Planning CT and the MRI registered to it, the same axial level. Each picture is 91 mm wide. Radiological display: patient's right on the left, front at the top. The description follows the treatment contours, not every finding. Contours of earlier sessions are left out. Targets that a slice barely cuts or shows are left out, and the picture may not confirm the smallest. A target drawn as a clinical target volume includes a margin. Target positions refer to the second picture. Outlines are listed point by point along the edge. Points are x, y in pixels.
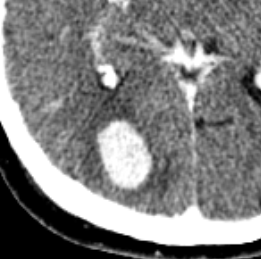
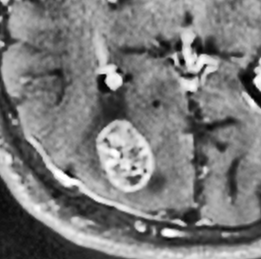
There is a metastasis in the right parieto-occipital region, 26 x 19 mm, at outline (112, 121) (130, 123) (152, 148) (153, 173) (140, 191) (114, 189) (101, 170) (96, 136).